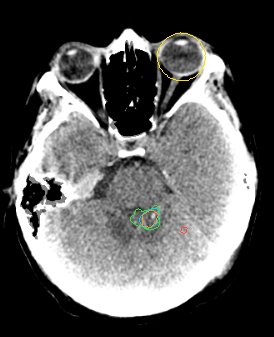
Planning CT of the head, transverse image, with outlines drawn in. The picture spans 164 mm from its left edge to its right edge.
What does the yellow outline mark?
The left eye.
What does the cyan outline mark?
The prescription isodose surface of an earlier Gamma Knife session (17 Gy, 50% line).
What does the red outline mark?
The gross tumor volume (GTV) of a metastasis on the left.
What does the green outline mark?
The gross tumor volume (GTV) of a metastasis in the left cerebellar hemisphere.
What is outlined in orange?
The contour of a metastasis in the left cerebellar hemisphere, treated in an earlier session.